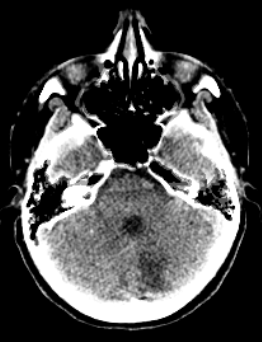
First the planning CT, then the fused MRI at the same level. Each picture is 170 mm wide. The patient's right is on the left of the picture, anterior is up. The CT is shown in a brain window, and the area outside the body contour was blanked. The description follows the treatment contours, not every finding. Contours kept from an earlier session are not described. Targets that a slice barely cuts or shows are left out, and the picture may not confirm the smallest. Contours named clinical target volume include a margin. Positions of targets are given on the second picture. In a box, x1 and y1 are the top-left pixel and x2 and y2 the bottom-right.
Position of the brainstem: box x1=107 y1=178 x2=161 y2=219.
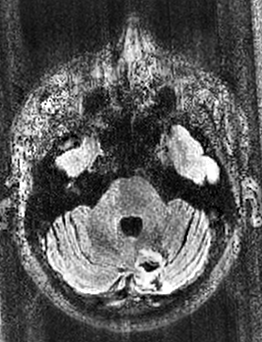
There is a resection cavity in the left posterior fossa, 36 x 26 mm, at box x1=136 y1=250 x2=174 y2=299.